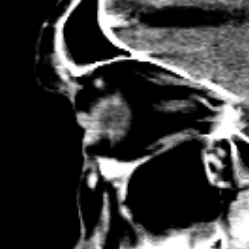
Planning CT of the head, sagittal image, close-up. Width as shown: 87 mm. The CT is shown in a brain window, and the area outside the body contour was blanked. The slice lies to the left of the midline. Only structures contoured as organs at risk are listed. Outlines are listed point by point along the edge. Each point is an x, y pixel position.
- Position of the left optic nerve: outline 195,106 209,106 212,109 212,113 207,113 205,111 196,111 194,109.
- The left eye is at outline 95,75 128,82 144,104 141,133 116,155 87,153 64,125 68,96.